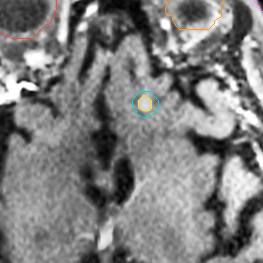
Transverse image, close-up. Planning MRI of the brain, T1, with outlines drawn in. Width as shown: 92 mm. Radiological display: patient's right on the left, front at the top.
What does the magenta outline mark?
The external contour of the head.
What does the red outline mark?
The right eye.
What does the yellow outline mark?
The gross tumor volume (GTV) of a metastasis in the left frontal lobe.
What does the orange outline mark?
The left eye.
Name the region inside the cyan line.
The planning target volume (PTV).